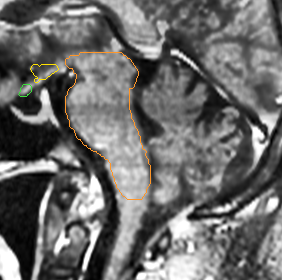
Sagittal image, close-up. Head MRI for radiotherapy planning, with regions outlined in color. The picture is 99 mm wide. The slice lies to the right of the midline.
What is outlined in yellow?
The right optic tract.
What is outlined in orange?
The brainstem.
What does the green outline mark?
The optic chiasm.